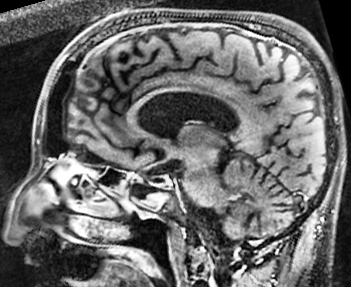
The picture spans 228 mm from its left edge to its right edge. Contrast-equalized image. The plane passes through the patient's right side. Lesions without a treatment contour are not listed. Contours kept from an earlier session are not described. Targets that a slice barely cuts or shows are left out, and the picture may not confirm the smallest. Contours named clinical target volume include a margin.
Findings: Planning MRI of the brain; sagittal slice. A tumor of 9 x 4 mm lies in the right posterior fossa.
Impression: Tumor in the right posterior fossa.